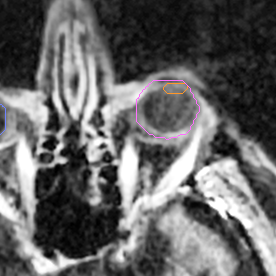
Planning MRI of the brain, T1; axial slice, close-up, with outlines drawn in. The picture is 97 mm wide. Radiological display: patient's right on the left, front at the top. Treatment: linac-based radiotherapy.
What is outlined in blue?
The right eye.
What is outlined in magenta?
The left eye.
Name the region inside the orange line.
The left lens.